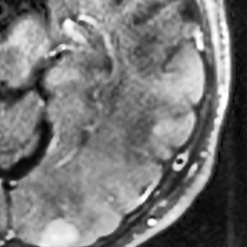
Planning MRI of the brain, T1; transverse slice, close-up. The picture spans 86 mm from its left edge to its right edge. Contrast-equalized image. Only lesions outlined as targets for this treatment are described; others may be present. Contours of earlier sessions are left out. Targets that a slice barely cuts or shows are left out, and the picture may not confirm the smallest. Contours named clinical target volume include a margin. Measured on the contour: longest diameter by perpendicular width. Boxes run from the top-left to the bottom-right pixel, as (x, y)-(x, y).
There is a metastasis in the left temporal lobe, 5 mm, at box (151, 126)-(162, 137).